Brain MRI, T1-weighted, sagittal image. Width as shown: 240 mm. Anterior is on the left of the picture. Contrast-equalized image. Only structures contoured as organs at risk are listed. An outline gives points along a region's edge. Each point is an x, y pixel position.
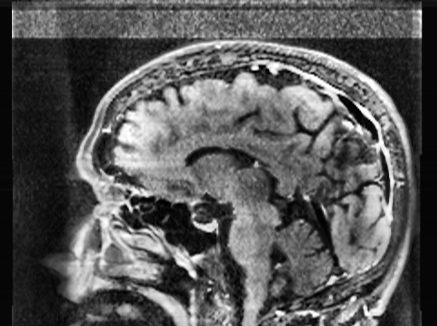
Position of the brainstem: outline (230, 201) (271, 203) (278, 208) (282, 218) (270, 258) (272, 260) (265, 300) (252, 300) (243, 296) (244, 272) (233, 258) (228, 243) (229, 227) (235, 217).